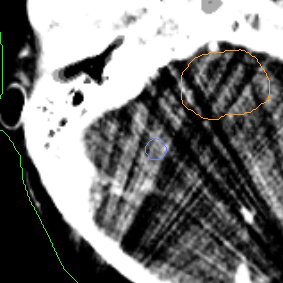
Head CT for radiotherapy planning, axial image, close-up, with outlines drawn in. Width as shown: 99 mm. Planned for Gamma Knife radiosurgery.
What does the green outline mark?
The external contour of the head.
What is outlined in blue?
The gross tumor volume (GTV) of a metastasis in the right cerebellar hemisphere.
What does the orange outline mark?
The brainstem.